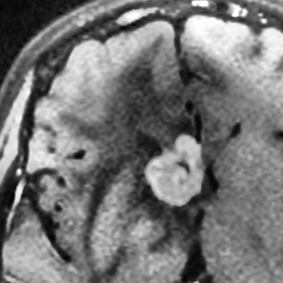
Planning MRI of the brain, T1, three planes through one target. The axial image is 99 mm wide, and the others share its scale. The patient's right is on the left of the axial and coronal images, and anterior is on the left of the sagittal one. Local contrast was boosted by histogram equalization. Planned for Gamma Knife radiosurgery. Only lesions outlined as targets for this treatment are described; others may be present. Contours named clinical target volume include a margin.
Axial: 20 mm across and 24 mm from front to back.
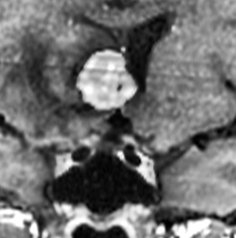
Coronal: 21 mm wide and 20 mm high.
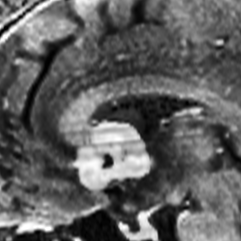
Sagittal: 25 mm from front to back and 23 mm high.
The metastasis in or next to the ventricles measures 21 mm from side to side, 26 mm from front to back and 24 mm in height, with a volume of 4.9 mL. It lies 6 mm from the optic chiasm.